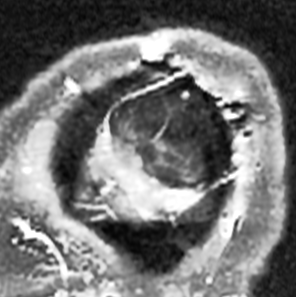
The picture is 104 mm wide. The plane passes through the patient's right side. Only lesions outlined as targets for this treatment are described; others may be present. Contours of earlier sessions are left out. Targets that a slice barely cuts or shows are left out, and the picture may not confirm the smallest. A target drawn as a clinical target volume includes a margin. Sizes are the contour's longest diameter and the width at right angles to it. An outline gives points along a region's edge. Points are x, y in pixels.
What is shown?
Sagittal image, close-up. Brain MRI, T1-weighted.
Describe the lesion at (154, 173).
In the right temporal region, a resection cavity of 49 x 38 mm.